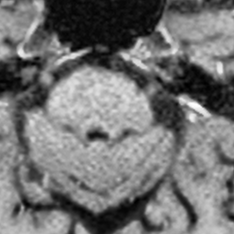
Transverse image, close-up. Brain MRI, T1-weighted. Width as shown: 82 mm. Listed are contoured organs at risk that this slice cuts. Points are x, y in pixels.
- Position of the brainstem: (97, 96).